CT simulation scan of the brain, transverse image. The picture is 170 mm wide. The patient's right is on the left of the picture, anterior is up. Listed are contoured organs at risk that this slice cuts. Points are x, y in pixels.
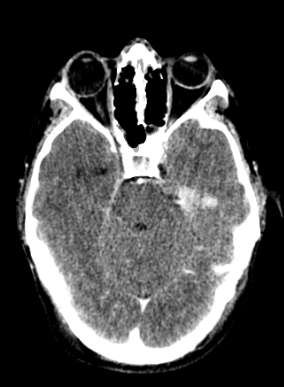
Left eye: (187, 70). The left lens is at (190, 58). The brainstem is at (145, 205). Position of the right eye: (86, 73).